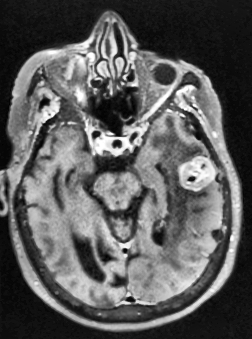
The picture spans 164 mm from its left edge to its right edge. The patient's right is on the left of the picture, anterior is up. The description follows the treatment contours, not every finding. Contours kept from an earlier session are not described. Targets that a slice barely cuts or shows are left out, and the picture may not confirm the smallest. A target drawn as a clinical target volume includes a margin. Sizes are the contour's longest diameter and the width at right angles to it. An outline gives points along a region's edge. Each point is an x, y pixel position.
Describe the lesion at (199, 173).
In the left temporal lobe, a metastasis of 25 x 21 mm.
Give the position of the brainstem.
outline (106, 171) (131, 171) (136, 176) (139, 189) (132, 196) (129, 209) (109, 212) (102, 199) (94, 195) (95, 185)
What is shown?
Axial image. Brain MRI, T1-weighted.
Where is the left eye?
outline (155, 53) (171, 55) (179, 65) (179, 77) (170, 87) (153, 87) (145, 79) (145, 62)